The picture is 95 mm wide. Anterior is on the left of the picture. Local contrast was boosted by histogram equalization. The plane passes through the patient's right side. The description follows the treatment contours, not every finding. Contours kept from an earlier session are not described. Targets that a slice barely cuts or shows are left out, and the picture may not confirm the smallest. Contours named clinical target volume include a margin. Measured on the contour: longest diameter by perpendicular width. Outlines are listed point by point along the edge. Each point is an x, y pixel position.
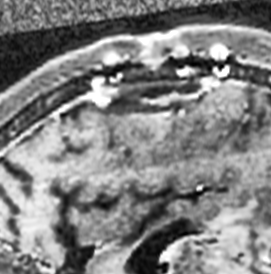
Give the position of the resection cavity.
A surgical cavity in the right frontal region, 47 x 20 mm: outline (94, 79) (119, 79) (122, 82) (209, 79) (213, 85) (210, 86) (209, 99) (194, 102) (194, 107) (183, 116) (166, 116) (164, 119) (156, 116) (88, 116) (81, 111) (97, 109) (90, 105) (90, 96) (105, 93) (102, 87) (119, 86) (90, 85); outline (160, 129) (163, 136) (155, 136).
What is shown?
T1-weighted MRI of the head, sagittal image, close-up.